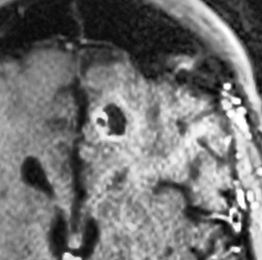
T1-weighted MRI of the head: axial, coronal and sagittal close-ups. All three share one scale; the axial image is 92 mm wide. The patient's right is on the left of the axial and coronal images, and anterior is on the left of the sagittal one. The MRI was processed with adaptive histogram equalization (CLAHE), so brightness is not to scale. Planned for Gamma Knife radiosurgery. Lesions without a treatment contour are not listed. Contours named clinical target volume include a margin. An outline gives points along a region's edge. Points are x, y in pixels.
Axial: 13 mm across and 14 mm from front to back.
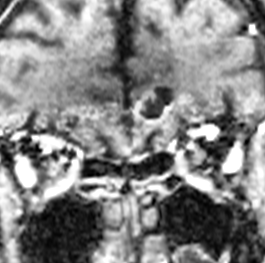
Coronal: 14 mm wide and 13 mm high, outline 155,85 173,85 175,99 163,119 150,122 137,114 134,105 143,90.
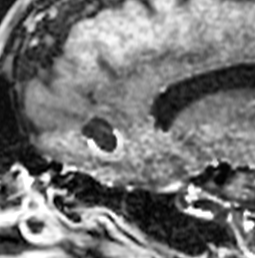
Sagittal: 15 mm from front to back and 12 mm high, outline 93,116 107,116 123,130 124,142 121,148 117,151 94,150 82,126 86,119.
Findings: The metastasis in the left frontal lobe measures 14 mm from side to side, 15 mm from front to back and 13 mm in height, with a volume of 1.2 mL.